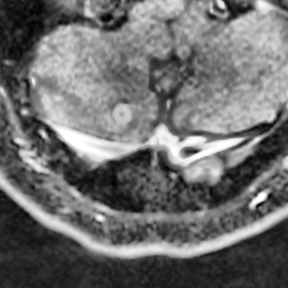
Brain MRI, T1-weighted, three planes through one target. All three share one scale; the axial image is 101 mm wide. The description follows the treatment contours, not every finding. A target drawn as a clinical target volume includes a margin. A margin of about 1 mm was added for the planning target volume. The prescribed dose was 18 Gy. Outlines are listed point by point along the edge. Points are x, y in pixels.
Axial: 7 mm across and 7 mm from front to back, outline 117,105 131,105 131,111 134,115 128,125 120,125 116,121 113,112.
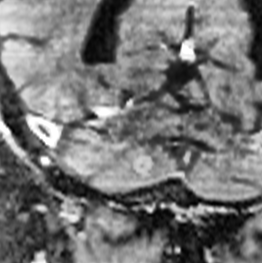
Coronal: 7 mm wide and 5 mm high, outline 140,159 152,160 154,167 151,173 137,173 135,164.
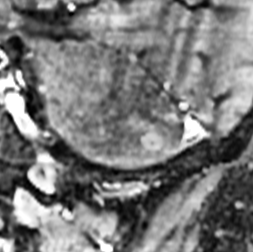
Sagittal: 7 mm from front to back and 5 mm high, outline 144,136 157,136 158,140 164,144 163,150 146,150 143,147.
- The metastasis in the right cerebellar hemisphere measures 7 mm from side to side, 7 mm from front to back and 5 mm in height, with a volume of 0.14 mL.